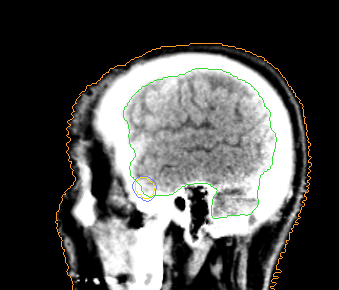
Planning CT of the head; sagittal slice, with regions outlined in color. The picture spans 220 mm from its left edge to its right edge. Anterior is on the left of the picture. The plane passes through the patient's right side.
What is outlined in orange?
The external contour of the head.
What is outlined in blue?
The planning target volume (PTV).
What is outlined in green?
The brain.
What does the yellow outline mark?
The gross tumor volume (GTV) of a metastasis in the right temporal lobe.